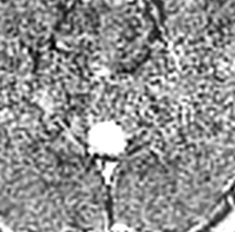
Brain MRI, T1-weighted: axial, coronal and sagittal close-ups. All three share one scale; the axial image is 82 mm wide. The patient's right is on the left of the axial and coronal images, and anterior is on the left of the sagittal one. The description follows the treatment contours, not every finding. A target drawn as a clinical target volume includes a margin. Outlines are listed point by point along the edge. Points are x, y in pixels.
Axial: 15 mm across and 12 mm from front to back.
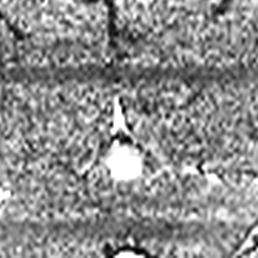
Coronal: 15 mm wide and 12 mm high, outline 106,148 138,148 144,153 142,177 129,183 109,183 102,165.
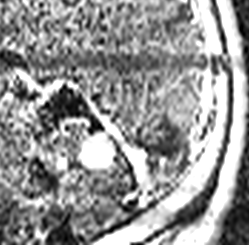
Sagittal: 13 mm from front to back and 12 mm high.
The metastasis measures 15 mm from side to side, 14 mm from front to back and 12 mm in height, with a volume of 1.4 mL.